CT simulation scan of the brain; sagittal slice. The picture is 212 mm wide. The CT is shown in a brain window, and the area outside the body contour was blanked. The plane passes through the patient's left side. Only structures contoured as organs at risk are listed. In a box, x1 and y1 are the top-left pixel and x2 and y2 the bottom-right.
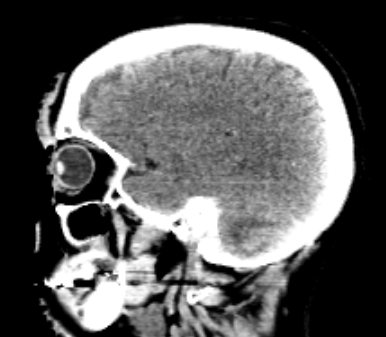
Left lens: box x1=57 y1=160 x2=65 y2=175. The left eye is at box x1=52 y1=145 x2=97 y2=187.